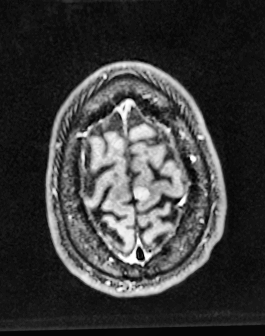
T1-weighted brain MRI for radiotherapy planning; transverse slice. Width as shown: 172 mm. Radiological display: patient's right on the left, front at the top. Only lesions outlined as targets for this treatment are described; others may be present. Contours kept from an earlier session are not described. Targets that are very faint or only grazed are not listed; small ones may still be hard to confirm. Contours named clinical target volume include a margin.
{"target": "metastasis in the left frontoparietal region, 11 x 9 mm"}